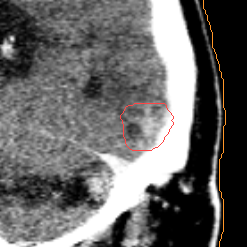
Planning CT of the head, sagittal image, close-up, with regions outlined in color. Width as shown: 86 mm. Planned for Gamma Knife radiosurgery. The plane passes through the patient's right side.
- Red: the gross tumor volume (GTV) of a metastasis in the right occipital lobe.
- Orange: the external contour of the head.